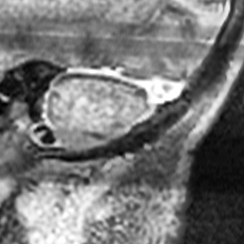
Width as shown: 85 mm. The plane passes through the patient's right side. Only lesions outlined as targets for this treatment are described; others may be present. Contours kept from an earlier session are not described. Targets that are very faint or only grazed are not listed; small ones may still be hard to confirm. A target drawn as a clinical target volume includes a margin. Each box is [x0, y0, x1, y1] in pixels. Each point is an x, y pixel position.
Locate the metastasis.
A metastasis in the right cerebellar hemisphere measures 5 mm; position: box [102, 108, 115, 116].
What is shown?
Sagittal image, close-up. Planning MRI of the brain, T1.